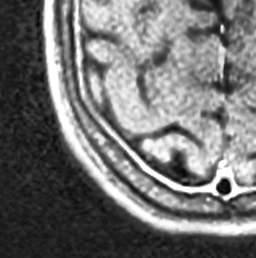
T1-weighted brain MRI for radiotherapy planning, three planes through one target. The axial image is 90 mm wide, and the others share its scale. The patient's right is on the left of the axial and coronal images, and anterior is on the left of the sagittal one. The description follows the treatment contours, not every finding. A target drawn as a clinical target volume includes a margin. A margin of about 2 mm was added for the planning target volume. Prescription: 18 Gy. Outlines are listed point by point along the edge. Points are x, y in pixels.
Axial: 5 mm across and 5 mm from front to back, outline 146,138 156,141 152,154 141,150.
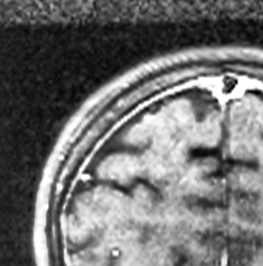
Coronal: 4 mm wide and 3 mm high, outline 145,116 154,116 155,124 145,125 143,123.
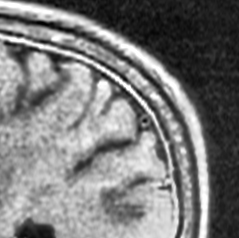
Sagittal: 5 mm from front to back and 3 mm high.
- Target: a metastasis in the right parietal lobe, 5 x 5 x 3 mm (transverse, anteroposterior, craniocaudal), 0.04 mL.